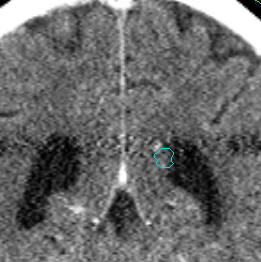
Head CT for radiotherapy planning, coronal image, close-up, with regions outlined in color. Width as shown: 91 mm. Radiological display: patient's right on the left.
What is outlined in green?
The external contour of the head.
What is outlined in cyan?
The gross tumor volume (GTV) of a tumor in the left parietal lobe.